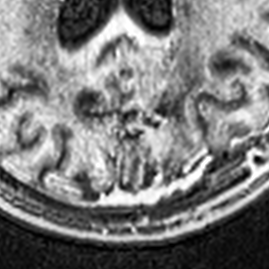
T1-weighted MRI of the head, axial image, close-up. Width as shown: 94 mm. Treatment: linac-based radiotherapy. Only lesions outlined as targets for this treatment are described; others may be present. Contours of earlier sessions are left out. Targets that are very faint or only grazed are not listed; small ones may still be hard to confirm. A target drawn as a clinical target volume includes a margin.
Findings: In the left parieto-occipital region, a clinical target volume around a surgical cavity of 36 x 26 mm.
Impression: Clinical target volume around a surgical cavity in the left parieto-occipital region.